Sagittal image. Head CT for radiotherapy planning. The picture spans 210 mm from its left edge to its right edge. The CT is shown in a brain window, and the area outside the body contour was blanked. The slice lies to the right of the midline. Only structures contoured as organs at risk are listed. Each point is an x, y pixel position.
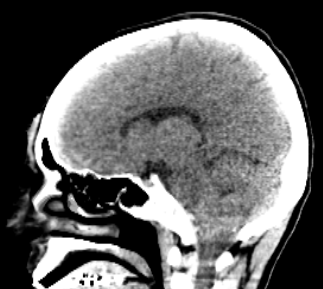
- Position of the optic chiasm: (149, 168).
- Right optic nerve: (134, 176).
- The brainstem is at (190, 184).